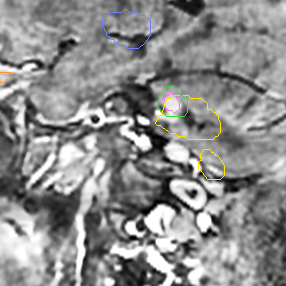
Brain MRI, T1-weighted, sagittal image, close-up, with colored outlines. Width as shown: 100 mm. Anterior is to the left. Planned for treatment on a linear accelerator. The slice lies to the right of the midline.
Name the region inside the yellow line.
The planning target volume (PTV) from an earlier plan.
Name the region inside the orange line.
The right optic nerve.
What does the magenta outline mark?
The gross tumor volume (GTV) of a metastasis in the right cerebellar hemisphere.
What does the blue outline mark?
The planning risk volume of the brainstem, which adds a margin to it.
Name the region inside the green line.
The planning target volume (PTV).